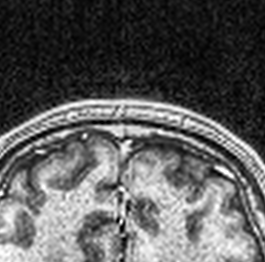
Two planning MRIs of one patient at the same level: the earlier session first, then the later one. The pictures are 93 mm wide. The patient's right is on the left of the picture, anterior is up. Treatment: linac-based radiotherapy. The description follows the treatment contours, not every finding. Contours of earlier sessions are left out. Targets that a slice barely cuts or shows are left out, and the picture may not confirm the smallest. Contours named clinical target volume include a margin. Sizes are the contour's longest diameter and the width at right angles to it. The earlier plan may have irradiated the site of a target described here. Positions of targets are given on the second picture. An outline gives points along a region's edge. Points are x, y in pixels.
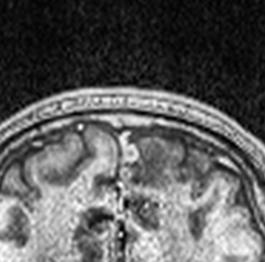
On the later scan a metastasis in the left frontal lobe was outlined as a new target, 8 mm, position outline 129,148 143,154 140,169 125,169 122,154; the earlier plan had no target here.